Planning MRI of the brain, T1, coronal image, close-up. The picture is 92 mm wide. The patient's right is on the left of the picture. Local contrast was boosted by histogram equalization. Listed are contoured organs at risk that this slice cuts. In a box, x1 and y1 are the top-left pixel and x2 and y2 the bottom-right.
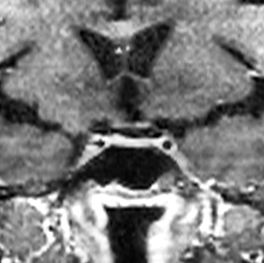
Position of the optic chiasm: box x1=112 y1=125 x2=151 y2=133.